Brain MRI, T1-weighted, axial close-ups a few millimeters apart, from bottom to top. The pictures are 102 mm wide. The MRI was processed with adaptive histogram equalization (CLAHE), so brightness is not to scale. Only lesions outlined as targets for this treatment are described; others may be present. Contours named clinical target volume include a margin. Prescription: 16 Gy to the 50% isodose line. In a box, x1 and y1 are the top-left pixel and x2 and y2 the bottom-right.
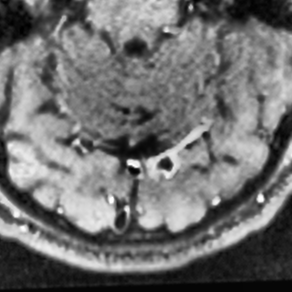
Axial: 13 mm across and 12 mm from front to back, box x1=146 y1=146 x2=182 y2=180.
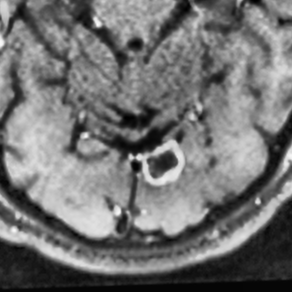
Axial: 15 mm across and 16 mm from front to back, box x1=142 y1=140 x2=186 y2=186.
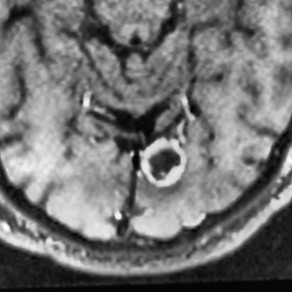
Axial: 17 mm across and 17 mm from front to back.
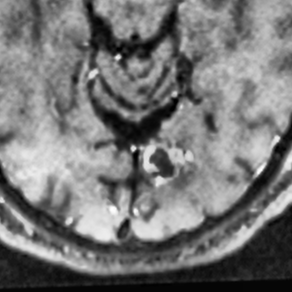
Axial: 18 mm across and 17 mm from front to back, box x1=144 y1=140 x2=195 y2=188.
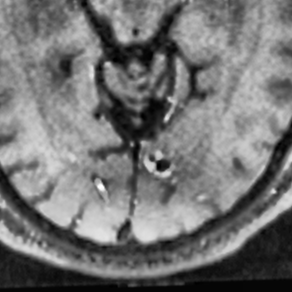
Axial: 11 mm across and 11 mm from front to back, box x1=144 y1=150 x2=176 y2=182.
- Target: a metastasis on the left, 19 x 17 x 18 mm (transverse, anteroposterior, craniocaudal), 2.4 mL.